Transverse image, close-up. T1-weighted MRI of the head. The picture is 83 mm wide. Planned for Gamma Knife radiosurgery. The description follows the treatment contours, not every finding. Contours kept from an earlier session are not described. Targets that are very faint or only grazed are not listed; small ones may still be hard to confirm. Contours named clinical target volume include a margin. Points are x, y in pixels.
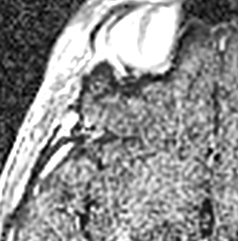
{"target": "metastasis on the right, 3 mm, (143, 140)"}